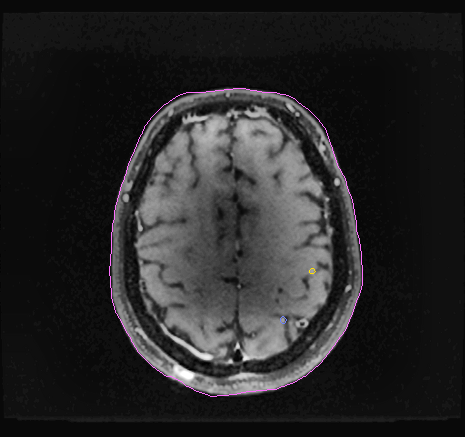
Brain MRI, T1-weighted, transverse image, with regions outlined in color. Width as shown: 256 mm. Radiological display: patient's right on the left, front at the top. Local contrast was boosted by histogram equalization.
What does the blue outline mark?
The gross tumor volume (GTV) of a metastasis in the left parietal lobe.
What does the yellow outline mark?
The gross tumor volume (GTV) of a metastasis in the left frontoparietal region.
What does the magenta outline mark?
The external contour of the head.